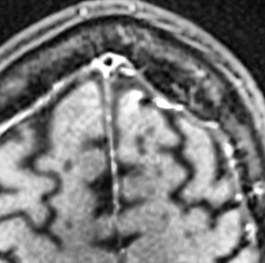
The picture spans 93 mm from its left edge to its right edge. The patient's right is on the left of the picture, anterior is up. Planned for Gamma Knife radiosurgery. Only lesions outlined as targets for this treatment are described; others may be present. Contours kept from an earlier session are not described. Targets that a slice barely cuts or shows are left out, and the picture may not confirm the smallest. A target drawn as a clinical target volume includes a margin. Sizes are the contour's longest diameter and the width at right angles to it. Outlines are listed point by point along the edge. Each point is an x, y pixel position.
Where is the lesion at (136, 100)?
A metastasis in the left superior frontal lobe measures 7 x 4 mm.
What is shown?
Brain MRI, T1-weighted; axial slice, close-up.